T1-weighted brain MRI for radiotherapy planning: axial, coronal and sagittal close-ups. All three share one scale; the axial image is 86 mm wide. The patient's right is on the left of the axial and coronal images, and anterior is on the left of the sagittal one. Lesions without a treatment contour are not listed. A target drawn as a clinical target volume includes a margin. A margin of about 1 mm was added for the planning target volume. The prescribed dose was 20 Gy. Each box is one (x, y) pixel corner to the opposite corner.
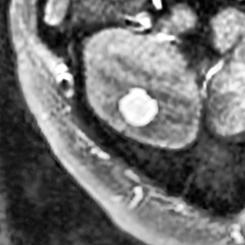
Axial: 13 mm across and 13 mm from front to back, box (121, 87) to (157, 124).
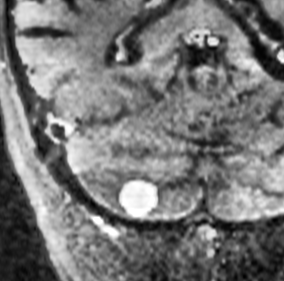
Coronal: 13 mm wide and 14 mm high, box (121, 179) to (157, 219).
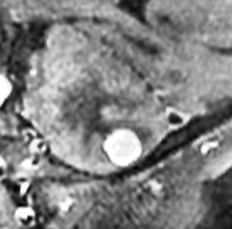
Sagittal: 13 mm from front to back and 14 mm high, box (102, 127) to (139, 168).
Target: a metastasis in the right cerebellar hemisphere, 13 x 13 x 14 mm (transverse, anteroposterior, craniocaudal), 1.0 mL.